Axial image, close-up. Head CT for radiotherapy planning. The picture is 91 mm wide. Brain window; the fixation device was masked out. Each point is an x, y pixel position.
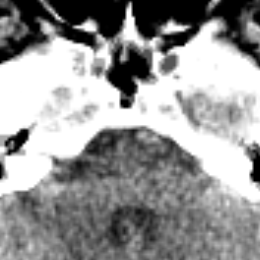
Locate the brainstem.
(127, 177)